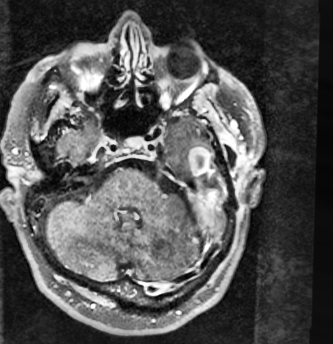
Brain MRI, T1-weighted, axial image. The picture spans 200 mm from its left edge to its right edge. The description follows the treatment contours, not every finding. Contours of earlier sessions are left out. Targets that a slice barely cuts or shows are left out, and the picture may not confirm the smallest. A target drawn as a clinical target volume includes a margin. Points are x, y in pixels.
Findings: A clinical target volume in the left temporal lobe measures 52 x 26 mm. The right eye is at (83, 57). Left lens: (182, 50). Left eye: (182, 61).
Impression: Clinical target volume in the left temporal lobe.